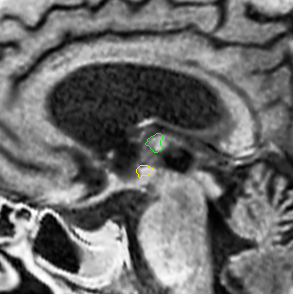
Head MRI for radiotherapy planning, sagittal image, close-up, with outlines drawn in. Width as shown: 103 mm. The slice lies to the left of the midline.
- Yellow: the gross tumor volume (GTV) of a tumor on the left.
- Green: the gross tumor volume (GTV) of a tumor in or next to the ventricles.